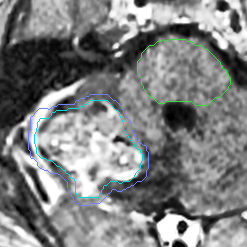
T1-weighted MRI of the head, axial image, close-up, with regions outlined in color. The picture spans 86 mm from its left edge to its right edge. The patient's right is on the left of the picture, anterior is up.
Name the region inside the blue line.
The planning target volume (PTV).
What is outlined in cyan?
The clinical target volume in the right posterior fossa.
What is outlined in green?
The brainstem.